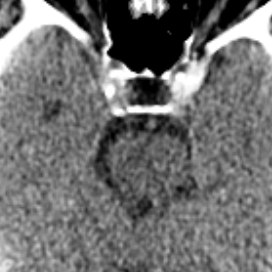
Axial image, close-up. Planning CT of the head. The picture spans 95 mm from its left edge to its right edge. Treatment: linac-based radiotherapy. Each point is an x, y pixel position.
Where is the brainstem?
(150, 165)